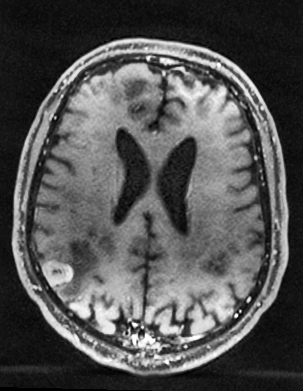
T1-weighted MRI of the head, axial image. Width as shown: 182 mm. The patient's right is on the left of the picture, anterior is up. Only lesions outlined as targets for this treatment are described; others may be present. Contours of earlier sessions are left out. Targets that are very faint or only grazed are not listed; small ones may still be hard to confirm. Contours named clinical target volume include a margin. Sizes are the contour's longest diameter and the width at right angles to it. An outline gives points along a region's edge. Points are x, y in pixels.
{"target": "metastasis in the right parietal lobe, 20 x 17 mm, outline (52, 261) (68, 264) (74, 272) (73, 280) (51, 289) (41, 267)"}